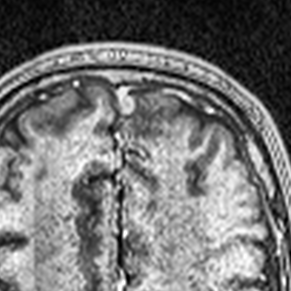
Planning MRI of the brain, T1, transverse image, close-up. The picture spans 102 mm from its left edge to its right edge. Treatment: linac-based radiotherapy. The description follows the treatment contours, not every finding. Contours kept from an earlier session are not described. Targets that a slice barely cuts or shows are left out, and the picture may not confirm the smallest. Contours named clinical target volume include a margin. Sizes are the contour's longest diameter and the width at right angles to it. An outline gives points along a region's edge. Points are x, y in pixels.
Findings: There is a metastasis in the left frontal lobe, 8 mm, at outline 126,101 134,101 138,107 138,119 135,122 122,122 119,118 119,109.
Impression: Metastasis in the left frontal lobe.